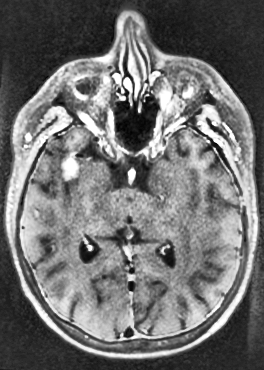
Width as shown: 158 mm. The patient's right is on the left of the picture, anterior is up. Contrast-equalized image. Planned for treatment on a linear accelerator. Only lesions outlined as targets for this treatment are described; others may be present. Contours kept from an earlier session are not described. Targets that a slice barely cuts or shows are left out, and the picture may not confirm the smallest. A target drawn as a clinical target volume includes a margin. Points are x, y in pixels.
T1-weighted brain MRI for radiotherapy planning, transverse image. A metastasis in the right temporal lobe measures 17 x 11 mm; position: (70, 166).